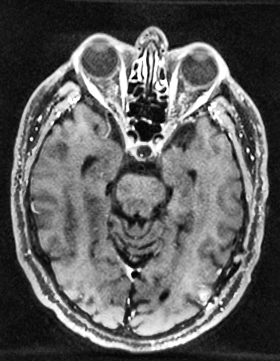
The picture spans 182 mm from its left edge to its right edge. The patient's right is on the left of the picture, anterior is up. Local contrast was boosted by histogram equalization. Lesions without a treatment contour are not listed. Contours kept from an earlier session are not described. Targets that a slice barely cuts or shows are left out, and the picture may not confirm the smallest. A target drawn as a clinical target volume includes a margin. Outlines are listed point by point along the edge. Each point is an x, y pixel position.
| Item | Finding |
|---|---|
| Study | Planning MRI of the brain, T1, axial image |
| Target | metastasis in the left occipital lobe, 8 mm, outline 201,291 209,292 211,294 206,302 201,300 201,298 199,294 201,293 200,292 |
| Right eye | outline 96,37 112,40 123,55 120,72 105,83 87,79 77,64 81,47 |
| Left eye | outline 197,45 212,49 221,61 218,80 202,90 187,87 177,72 181,53 |
| Brainstem | outline 126,171 153,174 162,182 162,198 151,215 143,216 138,211 127,215 122,211 113,187 118,176 |